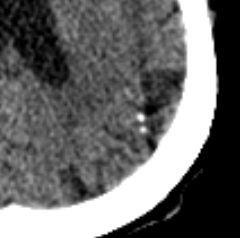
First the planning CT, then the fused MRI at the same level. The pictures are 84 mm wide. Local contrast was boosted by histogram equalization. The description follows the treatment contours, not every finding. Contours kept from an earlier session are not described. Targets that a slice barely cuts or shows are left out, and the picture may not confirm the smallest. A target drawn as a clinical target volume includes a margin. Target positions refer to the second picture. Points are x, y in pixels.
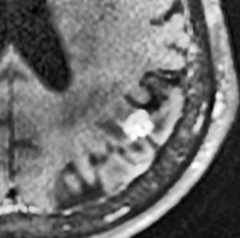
A metastasis in the left parietal lobe measures 15 x 11 mm; position: (137, 125).